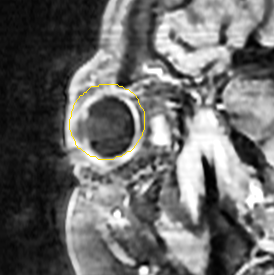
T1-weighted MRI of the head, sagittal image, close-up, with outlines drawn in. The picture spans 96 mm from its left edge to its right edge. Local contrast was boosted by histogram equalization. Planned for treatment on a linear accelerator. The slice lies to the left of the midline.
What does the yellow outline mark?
The left eye.